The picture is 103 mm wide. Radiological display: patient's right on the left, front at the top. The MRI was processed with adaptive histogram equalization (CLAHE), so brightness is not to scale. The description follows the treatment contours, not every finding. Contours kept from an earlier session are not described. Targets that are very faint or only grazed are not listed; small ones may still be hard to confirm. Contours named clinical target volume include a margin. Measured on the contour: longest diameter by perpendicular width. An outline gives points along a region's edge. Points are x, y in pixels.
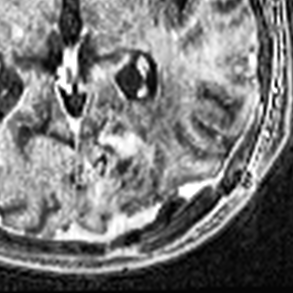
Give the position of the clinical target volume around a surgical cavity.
A clinical target volume around a surgical cavity in the left parieto-occipital region measures 26 x 25 mm; position: outline 94,126 131,126 150,154 144,172 124,183 132,186 112,197 96,187 96,175 82,161 82,135.
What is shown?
Transverse image, close-up. T1-weighted MRI of the head.